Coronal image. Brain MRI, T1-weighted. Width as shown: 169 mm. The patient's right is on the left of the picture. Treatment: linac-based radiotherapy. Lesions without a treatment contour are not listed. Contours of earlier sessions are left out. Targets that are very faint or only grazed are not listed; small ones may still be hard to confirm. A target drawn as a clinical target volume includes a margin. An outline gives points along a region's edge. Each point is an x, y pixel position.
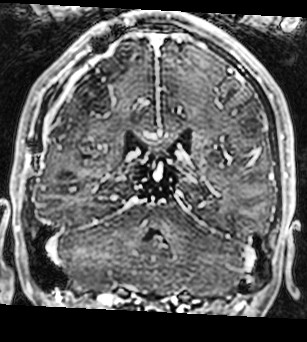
- There is a tumor in the right frontoparietal region, 39 x 31 mm, at outline (91, 71) (122, 72) (113, 75) (110, 80) (115, 88) (113, 110) (116, 121) (110, 126) (104, 126) (98, 133) (82, 130) (81, 123) (85, 117) (66, 104) (70, 89) (77, 85) (77, 80) (82, 75) (89, 75).